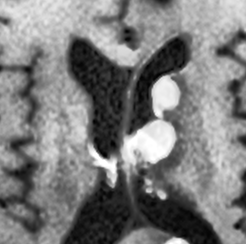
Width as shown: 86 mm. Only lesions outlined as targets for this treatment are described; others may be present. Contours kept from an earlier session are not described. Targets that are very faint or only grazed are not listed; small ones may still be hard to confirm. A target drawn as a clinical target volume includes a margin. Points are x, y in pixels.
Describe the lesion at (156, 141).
A tumor of 20 x 14 mm lies in or next to the ventricles.
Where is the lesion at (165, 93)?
There is a tumor in or next to the ventricles, 14 x 10 mm.
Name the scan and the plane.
Transverse image, close-up. Planning MRI of the brain, T1.